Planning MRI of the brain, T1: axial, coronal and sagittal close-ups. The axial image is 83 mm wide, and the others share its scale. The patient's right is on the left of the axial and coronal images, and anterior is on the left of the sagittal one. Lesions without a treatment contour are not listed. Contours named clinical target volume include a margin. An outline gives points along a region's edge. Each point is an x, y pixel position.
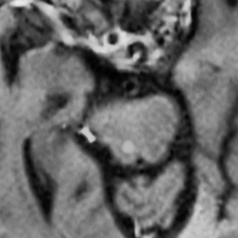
Axial: 4 mm across and 4 mm from front to back, outline 126,140 135,145 133,154 122,151.
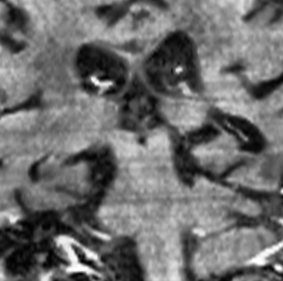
Coronal: 4 mm wide and 5 mm high.
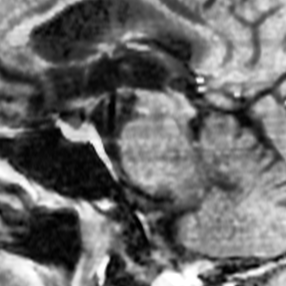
Sagittal: 5 mm from front to back and 5 mm high, outline 166,119 175,120 178,132 169,132 164,126.
- The metastasis in the brainstem measures 4 mm from side to side, 5 mm from front to back and 5 mm in height, with a volume of 0.05 mL.